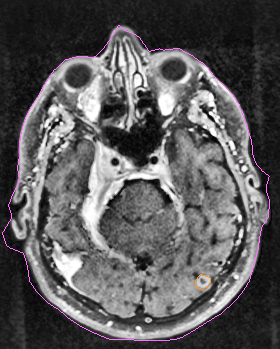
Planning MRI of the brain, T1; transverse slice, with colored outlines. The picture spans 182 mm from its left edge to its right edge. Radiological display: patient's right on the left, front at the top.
- Orange: the gross tumor volume (GTV) of a metastasis on the left.
- Magenta: the external contour of the head.